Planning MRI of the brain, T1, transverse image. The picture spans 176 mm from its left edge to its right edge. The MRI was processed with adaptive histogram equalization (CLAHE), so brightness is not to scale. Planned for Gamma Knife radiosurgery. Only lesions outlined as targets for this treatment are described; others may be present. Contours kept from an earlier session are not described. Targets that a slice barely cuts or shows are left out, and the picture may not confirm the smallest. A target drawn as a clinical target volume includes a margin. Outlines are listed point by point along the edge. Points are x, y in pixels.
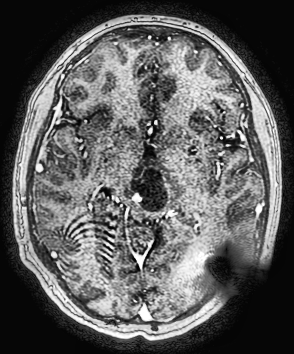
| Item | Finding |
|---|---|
| Target | tumor on the right, 10 x 8 mm, outline 133,191 138,192 143,198 143,204 140,207 136,207 129,199 130,193 |